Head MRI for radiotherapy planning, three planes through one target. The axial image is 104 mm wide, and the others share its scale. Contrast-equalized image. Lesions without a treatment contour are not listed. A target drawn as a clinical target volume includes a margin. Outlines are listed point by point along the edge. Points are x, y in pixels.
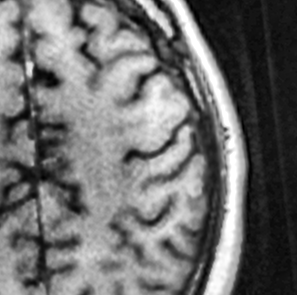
Axial: 6 mm across and 7 mm from front to back, outline 191,178 196,178 202,183 202,193 196,198 191,198 186,191 185,182.
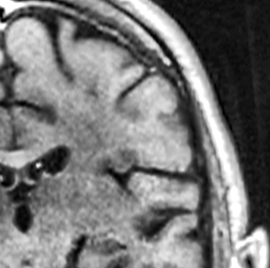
Coronal: 7 mm wide and 6 mm high, outline 159,98 167,98 176,104 171,115 162,113 157,107 155,100.
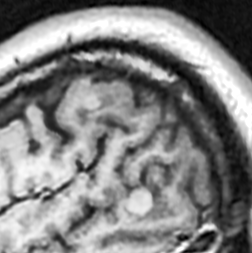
Sagittal: 7 mm from front to back and 6 mm high.
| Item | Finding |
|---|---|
| Target | metastasis in the left supramarginal gyrus, 8 x 8 x 6 mm, 0.13 mL |